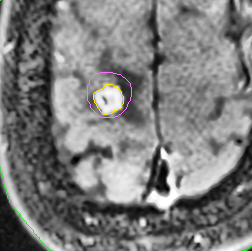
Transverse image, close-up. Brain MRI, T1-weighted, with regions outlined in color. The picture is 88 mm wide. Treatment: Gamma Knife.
{"magenta": "the prescription isodose surface of an earlier Gamma Knife session (18 Gy, 50% line)", "yellow": "the gross tumor volume (GTV) of a metastasis in the right frontal lobe", "green": "the external contour of the head"}